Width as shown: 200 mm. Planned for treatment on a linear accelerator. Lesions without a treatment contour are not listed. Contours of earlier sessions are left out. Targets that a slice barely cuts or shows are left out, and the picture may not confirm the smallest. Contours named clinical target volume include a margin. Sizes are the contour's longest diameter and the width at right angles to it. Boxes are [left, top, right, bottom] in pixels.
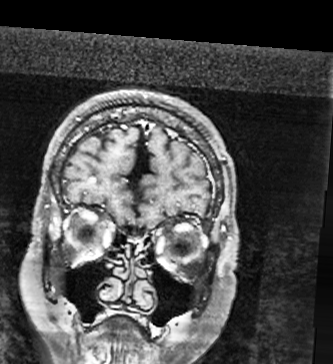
T1-weighted MRI of the head, coronal image. There is a metastasis in the right frontal lobe, 5 mm, at box [89, 178, 96, 185]. The left eye is at box [170, 239, 194, 263].